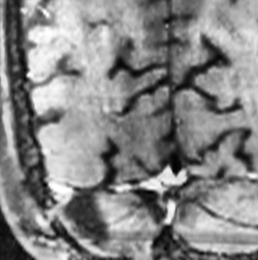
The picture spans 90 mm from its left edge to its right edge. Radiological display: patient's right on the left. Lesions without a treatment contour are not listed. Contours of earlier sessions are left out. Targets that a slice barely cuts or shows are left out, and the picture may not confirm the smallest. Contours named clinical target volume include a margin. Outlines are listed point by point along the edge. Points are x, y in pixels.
Brain MRI, T1-weighted; coronal slice, close-up. There is a metastasis in the cerebellum, 19 x 15 mm, at outline 165,154 175,159 177,164 179,159 186,157 192,162 192,176 178,193 172,193 164,199 159,199 156,193 145,187 138,171 158,166.